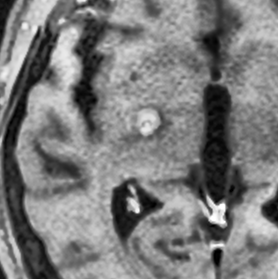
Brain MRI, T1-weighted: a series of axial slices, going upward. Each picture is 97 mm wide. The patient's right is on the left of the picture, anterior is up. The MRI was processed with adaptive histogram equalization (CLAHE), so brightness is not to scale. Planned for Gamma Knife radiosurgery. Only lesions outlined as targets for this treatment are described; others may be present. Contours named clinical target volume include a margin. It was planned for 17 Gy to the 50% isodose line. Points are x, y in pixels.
Axial: 8 mm across and 9 mm from front to back, (148, 119).
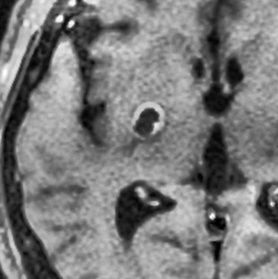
Axial: 12 mm across and 14 mm from front to back.
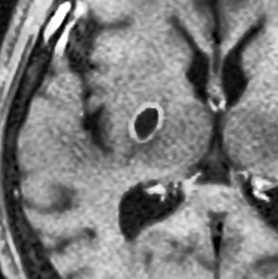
Axial: 12 mm across and 16 mm from front to back, (146, 121).
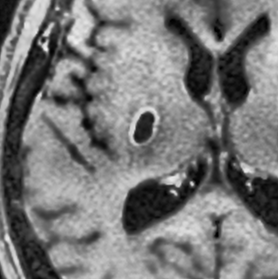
Axial: 10 mm across and 13 mm from front to back.
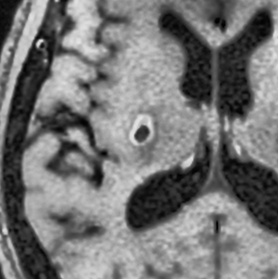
Axial: 9 mm across and 11 mm from front to back.
Target: a metastasis in the right thalamus, 13 x 17 x 17 mm (transverse, anteroposterior, craniocaudal), 1.6 mL.